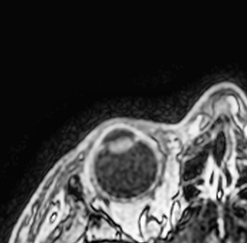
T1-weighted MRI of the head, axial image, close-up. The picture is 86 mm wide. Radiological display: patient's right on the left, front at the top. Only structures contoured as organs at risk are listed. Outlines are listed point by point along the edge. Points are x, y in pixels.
Findings: Right lens: outline (118, 140) (135, 140) (144, 148) (144, 153) (132, 161) (118, 161) (113, 156) (113, 145). The right eye is at outline (125, 129) (151, 136) (168, 168) (161, 191) (136, 209) (104, 202) (89, 180) (96, 143).